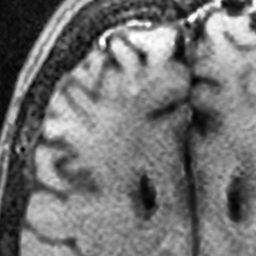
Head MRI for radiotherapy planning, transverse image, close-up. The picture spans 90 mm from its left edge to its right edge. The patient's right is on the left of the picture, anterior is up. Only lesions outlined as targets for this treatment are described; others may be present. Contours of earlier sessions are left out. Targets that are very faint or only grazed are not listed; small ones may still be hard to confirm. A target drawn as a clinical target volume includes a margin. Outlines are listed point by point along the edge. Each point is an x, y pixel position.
A metastasis in the right frontal lobe measures 4 mm; position: outline 129,90 137,90 138,98 129,98.